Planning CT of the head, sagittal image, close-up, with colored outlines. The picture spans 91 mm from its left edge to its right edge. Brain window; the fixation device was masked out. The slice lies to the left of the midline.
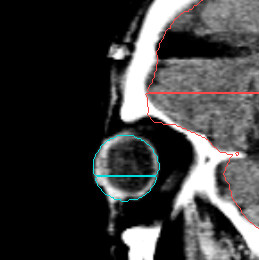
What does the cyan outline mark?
The left eye.
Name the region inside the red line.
The brain.